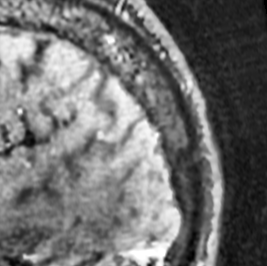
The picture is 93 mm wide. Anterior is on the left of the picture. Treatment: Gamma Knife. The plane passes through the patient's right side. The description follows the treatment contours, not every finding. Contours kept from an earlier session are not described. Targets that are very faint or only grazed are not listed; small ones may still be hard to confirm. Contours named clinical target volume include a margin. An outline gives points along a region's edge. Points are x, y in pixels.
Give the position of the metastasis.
There is a metastasis in the right temporo-occipital region, 4 mm, at outline 104,133 106,139 101,139 98,141 98,135.
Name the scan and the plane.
T1-weighted MRI of the head, sagittal image, close-up.